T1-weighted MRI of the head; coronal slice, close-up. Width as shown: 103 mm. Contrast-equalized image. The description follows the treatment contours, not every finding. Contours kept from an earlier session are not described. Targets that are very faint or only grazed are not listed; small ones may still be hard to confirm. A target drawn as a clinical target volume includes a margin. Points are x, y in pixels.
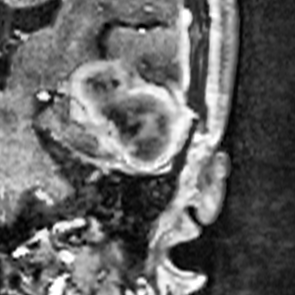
A clinical target volume in the left temporal lobe, 49 x 43 mm: (143, 130).